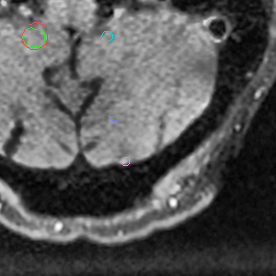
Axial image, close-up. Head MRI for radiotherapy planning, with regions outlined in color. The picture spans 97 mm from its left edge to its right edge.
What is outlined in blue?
A prescription isodose surface of an earlier Gamma Knife session.
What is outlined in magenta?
The gross tumor volume (GTV) of a metastasis in the left cerebellar hemisphere.
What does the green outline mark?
The contour of a surgical cavity in the right posterior fossa, treated in an earlier session.
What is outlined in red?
A prescription isodose surface of an earlier Gamma Knife session.
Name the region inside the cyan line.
A prescription isodose surface of an earlier Gamma Knife session.